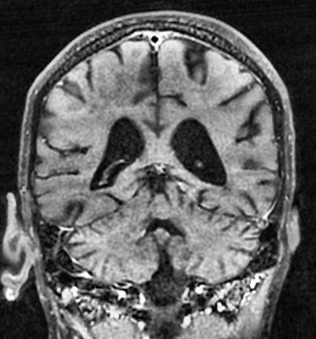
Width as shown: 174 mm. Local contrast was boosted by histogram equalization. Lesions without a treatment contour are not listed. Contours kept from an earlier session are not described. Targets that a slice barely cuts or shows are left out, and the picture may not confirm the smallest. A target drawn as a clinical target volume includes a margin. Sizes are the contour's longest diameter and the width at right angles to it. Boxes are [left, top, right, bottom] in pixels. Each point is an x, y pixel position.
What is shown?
Head MRI for radiotherapy planning; coronal slice.
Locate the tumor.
A tumor in the right posterior fossa, 5 mm: box [140, 227, 147, 234].